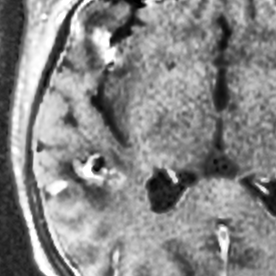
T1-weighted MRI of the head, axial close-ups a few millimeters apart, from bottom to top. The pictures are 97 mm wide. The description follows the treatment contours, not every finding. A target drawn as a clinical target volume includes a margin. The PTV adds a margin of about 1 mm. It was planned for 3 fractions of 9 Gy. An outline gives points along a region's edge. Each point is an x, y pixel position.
Axial: 18 mm across and 13 mm from front to back (largest piece).
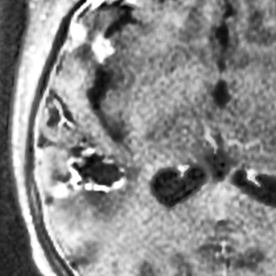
Axial: 26 mm across and 19 mm from front to back, outline 85,144 97,146 122,166 125,186 119,193 78,191 69,197 55,196 52,186 66,177 71,155.
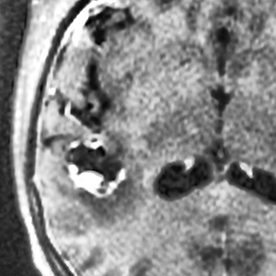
Axial: 21 mm across and 21 mm from front to back, outline 87,138 99,138 126,167 123,185 107,199 83,192 63,170 65,149.
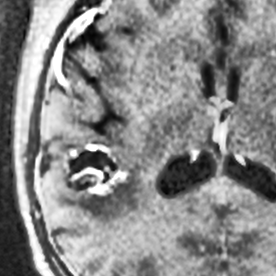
Axial: 21 mm across and 19 mm from front to back, outline 85,144 112,149 127,169 127,180 106,198 80,195 67,185 67,157.
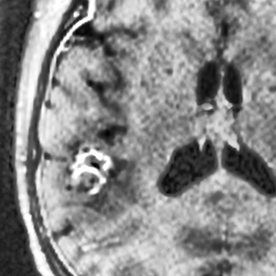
Axial: 15 mm across and 18 mm from front to back.
Target: a metastasis in the right temporal lobe, 29 x 21 x 18 mm (transverse, anteroposterior, craniocaudal), 4.0 mL.